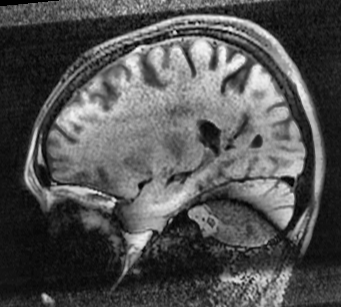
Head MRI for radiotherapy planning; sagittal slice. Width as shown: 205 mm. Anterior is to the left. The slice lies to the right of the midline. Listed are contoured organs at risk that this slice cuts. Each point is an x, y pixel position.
- The right eye is at (67, 213).
- Position of the right optic nerve: (92, 203).